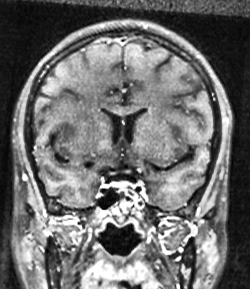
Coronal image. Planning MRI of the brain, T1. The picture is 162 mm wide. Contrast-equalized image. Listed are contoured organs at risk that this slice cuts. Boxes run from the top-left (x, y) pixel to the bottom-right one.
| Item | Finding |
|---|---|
| Optic chiasm | box (109, 170) to (132, 175) |